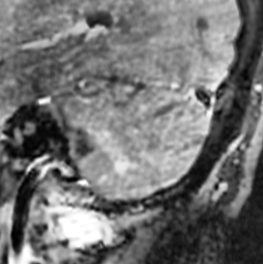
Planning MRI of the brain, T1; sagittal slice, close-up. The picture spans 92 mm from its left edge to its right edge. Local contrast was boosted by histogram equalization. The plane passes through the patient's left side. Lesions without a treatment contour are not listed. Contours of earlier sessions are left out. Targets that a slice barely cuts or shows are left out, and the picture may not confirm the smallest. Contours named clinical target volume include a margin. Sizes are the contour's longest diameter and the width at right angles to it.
- A metastasis in the left cerebellar hemisphere measures 6 mm.